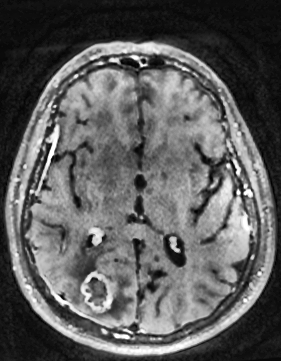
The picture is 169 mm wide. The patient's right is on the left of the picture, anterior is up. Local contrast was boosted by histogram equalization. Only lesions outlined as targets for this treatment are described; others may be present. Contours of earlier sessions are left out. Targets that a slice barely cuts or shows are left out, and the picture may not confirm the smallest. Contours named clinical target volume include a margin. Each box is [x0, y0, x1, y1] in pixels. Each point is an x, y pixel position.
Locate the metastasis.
A metastasis in the right parieto-occipital region measures 25 x 17 mm; position: box [81, 273, 111, 313].
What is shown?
Planning MRI of the brain, T1; transverse slice.